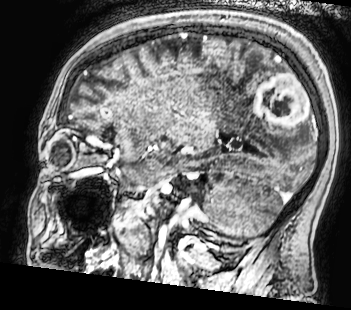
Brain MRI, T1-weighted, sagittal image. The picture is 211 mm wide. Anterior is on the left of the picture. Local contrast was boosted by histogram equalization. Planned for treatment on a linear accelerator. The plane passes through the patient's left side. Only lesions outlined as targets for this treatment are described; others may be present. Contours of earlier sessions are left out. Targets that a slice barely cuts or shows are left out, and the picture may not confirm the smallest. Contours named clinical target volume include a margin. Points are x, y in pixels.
There is a metastasis in the left frontal lobe, 8 mm, at (105, 113). A metastasis in the left parietal lobe, 34 x 32 mm: (282, 101).